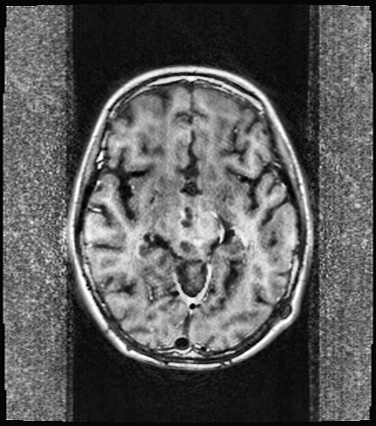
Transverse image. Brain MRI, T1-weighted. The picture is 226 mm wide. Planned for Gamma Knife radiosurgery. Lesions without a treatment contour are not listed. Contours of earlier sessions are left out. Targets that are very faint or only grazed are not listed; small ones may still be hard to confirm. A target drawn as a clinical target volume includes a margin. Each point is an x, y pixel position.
{"target": "tumor, 31 x 19 mm, (190, 239)", "brainstem": "(189, 239)", "left optic tract": "(213, 211)"}